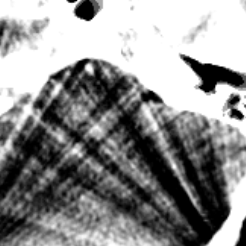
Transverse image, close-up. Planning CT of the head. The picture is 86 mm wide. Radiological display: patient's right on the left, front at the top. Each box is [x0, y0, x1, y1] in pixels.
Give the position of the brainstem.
box [50, 72, 141, 147]